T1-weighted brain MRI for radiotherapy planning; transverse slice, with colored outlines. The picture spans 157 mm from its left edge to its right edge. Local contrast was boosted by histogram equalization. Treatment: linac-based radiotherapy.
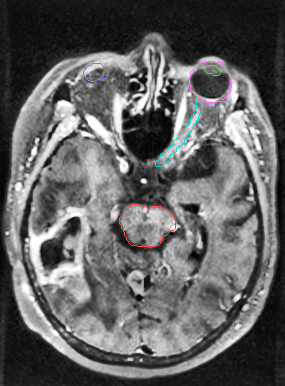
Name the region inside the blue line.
The right eye.
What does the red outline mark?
The brainstem.
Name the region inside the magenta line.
The left eye.
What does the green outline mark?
The left lens.
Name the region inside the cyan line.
The left optic nerve.